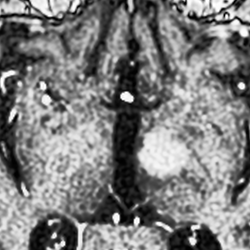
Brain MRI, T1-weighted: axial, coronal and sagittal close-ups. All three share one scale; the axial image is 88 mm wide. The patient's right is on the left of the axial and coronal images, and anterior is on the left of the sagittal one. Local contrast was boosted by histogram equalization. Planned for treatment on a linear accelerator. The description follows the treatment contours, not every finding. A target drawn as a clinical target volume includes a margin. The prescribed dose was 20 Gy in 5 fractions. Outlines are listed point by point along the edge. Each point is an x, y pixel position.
Axial: 18 mm across and 18 mm from front to back, outline (151, 127) (173, 130) (192, 151) (183, 171) (159, 178) (141, 164) (140, 149).
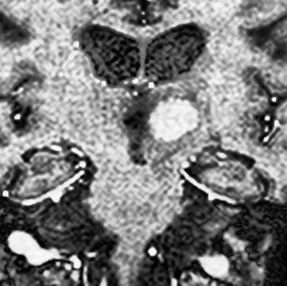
Coronal: 18 mm wide and 14 mm high, outline (166, 100) (189, 100) (201, 119) (197, 129) (179, 141) (154, 139) (150, 115).
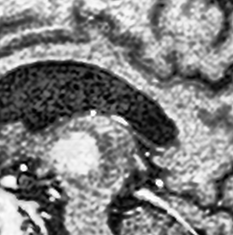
Sagittal: 19 mm from front to back and 14 mm high.
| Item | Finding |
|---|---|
| Target | tumor on the left, 20 x 22 x 14 mm, 2.2 mL |
| Nearby organ at risk | brainstem, 4 mm away |